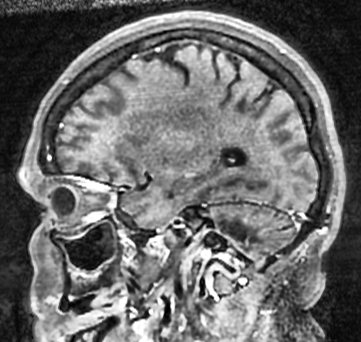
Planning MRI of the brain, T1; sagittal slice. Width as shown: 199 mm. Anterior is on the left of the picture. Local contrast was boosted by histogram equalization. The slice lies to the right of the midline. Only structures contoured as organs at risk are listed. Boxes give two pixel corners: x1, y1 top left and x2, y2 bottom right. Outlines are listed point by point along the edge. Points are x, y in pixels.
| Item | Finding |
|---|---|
| Hippocampus | outline 218,157 225,158 225,168 220,174 217,174 205,183 202,183 198,187 195,187 187,192 167,191 166,187 181,175 196,172 204,168 |
| Right optic nerve | box x1=87 y1=197 x2=95 y2=203 |
| Right eye | box x1=46 y1=186 x2=79 y2=219 |